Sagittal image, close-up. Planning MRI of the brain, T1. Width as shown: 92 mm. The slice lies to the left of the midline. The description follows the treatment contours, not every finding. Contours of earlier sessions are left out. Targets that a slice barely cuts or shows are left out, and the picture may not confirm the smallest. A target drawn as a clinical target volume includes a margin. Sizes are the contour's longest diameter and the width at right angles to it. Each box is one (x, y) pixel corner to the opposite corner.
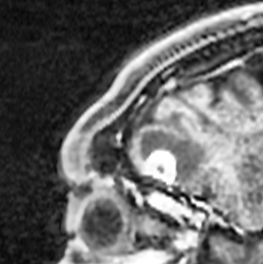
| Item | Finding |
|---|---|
| Target | metastasis in the left frontal lobe, 13 x 12 mm, box (141, 151) to (173, 185) |
| Left eye | box (75, 196) to (133, 254) |
| Left optic nerve | box (136, 222) to (175, 234) |